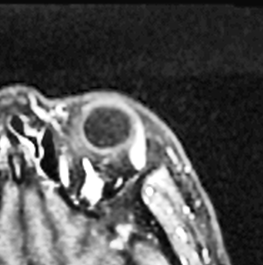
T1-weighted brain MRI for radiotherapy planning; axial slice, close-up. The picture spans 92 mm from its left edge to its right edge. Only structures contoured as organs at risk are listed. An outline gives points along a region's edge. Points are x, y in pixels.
- Left eye: outline (98, 93) (124, 97) (138, 118) (132, 144) (111, 157) (84, 149) (74, 129) (77, 110).